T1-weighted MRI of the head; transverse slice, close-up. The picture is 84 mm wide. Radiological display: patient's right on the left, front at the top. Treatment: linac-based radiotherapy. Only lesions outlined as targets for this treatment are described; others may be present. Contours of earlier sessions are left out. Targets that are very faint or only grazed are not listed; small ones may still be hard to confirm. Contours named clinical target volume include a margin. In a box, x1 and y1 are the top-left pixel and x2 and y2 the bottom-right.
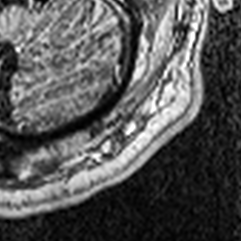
{"target": "metastasis in the left cerebellar hemisphere, 6 x 4 mm, box x1=93 y1=88 x2=104 y2=106"}